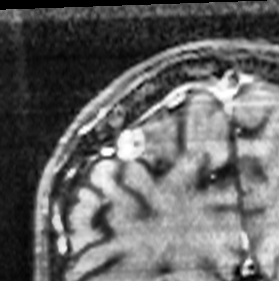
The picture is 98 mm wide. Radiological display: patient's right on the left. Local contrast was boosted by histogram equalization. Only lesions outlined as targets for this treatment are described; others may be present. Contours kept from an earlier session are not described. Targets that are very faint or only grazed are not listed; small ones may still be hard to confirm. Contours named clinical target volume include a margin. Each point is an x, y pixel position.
Findings: Planning MRI of the brain, T1, coronal image, close-up. A metastasis in the right postcentral gyrus, 12 x 10 mm: (130, 142).
Impression: Metastasis in the right postcentral gyrus.